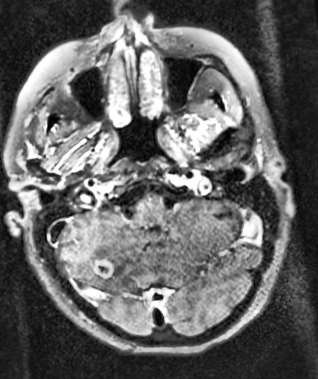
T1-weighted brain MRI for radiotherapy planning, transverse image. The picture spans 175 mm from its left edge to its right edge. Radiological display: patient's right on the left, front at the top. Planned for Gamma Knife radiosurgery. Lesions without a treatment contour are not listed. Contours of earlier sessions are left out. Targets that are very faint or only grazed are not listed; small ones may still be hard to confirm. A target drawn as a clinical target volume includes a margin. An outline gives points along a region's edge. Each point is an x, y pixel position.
- A metastasis in the right cerebellar hemisphere, 12 x 10 mm: outline (95, 260) (107, 260) (112, 264) (112, 273) (109, 277) (104, 278) (95, 273) (93, 270).
- Brainstem: outline (156, 195) (164, 198) (164, 210) (169, 213) (168, 224) (159, 226) (152, 223) (145, 228) (136, 228) (132, 221) (133, 201) (150, 199).